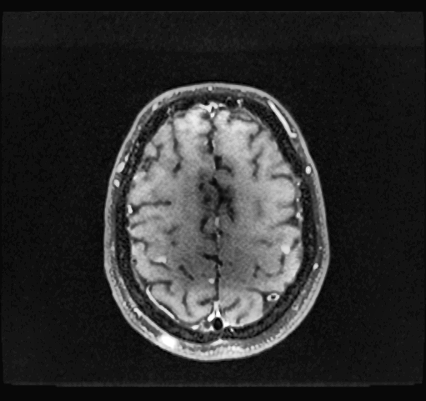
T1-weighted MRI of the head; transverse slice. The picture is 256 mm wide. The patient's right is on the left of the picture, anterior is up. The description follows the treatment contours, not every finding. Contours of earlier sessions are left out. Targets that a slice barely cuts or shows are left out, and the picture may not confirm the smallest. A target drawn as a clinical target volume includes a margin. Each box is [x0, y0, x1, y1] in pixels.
There is a metastasis in the right frontal lobe, 6 mm, at box [157, 257, 166, 263]. A metastasis in the right frontoparietal region measures 3 mm; position: box [209, 278, 214, 283]. A metastasis in the left frontoparietal region measures 6 mm; position: box [281, 246, 289, 253].